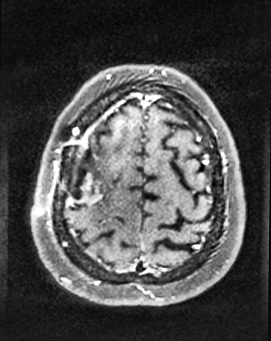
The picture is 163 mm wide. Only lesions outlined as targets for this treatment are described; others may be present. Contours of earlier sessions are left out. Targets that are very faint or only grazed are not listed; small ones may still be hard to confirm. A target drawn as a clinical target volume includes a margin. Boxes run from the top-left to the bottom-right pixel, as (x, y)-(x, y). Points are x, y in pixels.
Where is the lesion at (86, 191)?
A resection cavity of 48 x 23 mm lies in the right frontal region.
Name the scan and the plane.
T1-weighted MRI of the head, axial image.